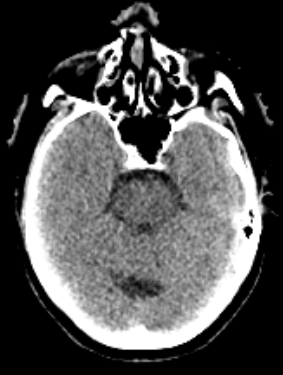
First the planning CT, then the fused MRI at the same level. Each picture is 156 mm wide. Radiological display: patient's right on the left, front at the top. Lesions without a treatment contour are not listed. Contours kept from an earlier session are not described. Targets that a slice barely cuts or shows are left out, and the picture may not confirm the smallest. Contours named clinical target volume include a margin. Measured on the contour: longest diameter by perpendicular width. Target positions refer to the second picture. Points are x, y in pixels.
The brainstem is at (138, 201).
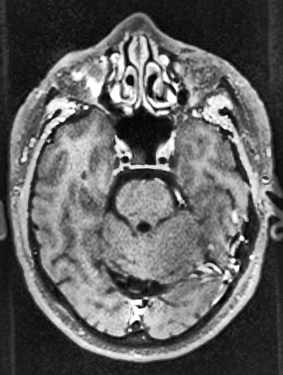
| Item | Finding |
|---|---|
| Target | metastasis on the left, 4 mm, (211, 246) |